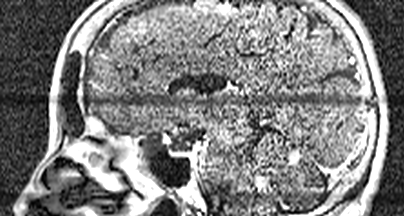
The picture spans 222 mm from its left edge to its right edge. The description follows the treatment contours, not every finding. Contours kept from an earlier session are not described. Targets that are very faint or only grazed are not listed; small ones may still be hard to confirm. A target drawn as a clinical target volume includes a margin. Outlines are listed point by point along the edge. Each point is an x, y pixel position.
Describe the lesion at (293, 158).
A metastasis measures 11 x 8 mm.
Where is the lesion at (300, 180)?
There is a metastasis, 6 mm.
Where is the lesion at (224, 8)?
A metastasis measures 8 x 6 mm.
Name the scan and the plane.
T1-weighted brain MRI for radiotherapy planning; sagittal slice.